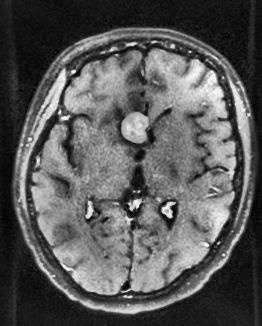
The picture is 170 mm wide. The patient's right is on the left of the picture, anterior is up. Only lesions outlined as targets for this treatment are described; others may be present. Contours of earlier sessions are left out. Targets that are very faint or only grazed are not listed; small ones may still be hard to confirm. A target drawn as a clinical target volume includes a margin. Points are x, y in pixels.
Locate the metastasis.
There is a metastasis in the corpus callosum, 22 x 19 mm, at (135, 127).
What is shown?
Planning MRI of the brain, T1, axial image.